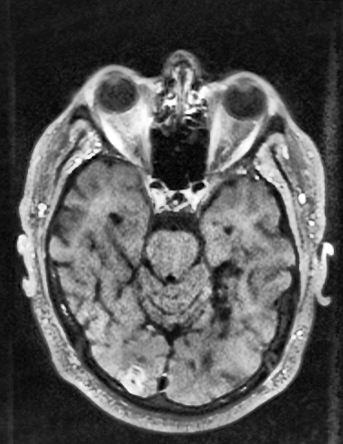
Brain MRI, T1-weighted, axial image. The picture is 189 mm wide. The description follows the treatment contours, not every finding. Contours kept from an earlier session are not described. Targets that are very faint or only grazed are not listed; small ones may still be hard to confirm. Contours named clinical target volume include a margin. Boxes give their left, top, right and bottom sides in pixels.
A metastasis in the right occipital lobe measures 18 x 16 mm; position: box left=120, top=366, right=148, bottom=397.